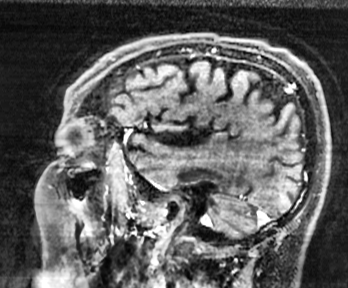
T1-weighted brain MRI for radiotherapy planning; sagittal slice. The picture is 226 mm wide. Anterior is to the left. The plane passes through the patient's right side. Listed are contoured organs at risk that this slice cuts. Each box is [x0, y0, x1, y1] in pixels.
Findings: Right eye: box [58, 118, 90, 150].